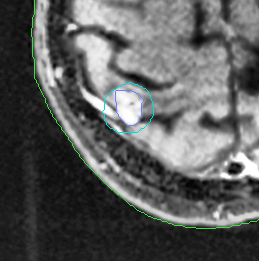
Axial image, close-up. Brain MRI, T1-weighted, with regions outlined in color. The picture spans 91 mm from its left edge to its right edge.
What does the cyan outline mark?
The prescription isodose surface of an earlier Gamma Knife session (20 Gy, 50% line).
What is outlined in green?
The external contour of the head.
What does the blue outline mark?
The gross tumor volume (GTV) of a metastasis in the right postcentral gyrus.